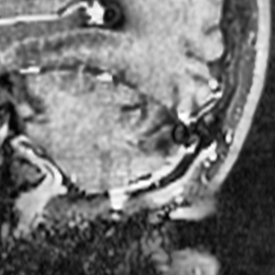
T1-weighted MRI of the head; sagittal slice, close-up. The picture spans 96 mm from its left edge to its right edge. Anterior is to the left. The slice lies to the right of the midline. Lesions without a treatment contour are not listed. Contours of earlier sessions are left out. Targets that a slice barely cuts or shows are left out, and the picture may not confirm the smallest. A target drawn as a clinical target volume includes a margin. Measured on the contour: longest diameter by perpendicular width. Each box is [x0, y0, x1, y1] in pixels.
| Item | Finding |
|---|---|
| Target | surgical cavity in the right cerebellar hemisphere, 27 x 23 mm, box [125, 112, 197, 175] |